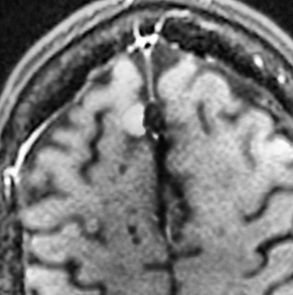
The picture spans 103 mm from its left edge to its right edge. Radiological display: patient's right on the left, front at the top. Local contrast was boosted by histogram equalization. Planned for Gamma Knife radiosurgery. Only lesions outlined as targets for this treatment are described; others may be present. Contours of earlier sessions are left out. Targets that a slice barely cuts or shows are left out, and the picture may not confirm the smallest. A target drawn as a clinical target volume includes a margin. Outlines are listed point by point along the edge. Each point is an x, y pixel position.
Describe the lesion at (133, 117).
A metastasis in the right frontal lobe measures 12 x 8 mm.
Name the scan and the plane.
Axial image, close-up. Brain MRI, T1-weighted.